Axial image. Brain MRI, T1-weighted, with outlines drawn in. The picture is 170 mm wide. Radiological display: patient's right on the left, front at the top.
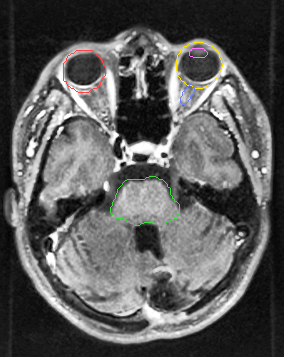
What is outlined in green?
The brainstem.
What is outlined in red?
The right eye.
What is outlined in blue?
The left optic nerve.
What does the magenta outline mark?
The left lens.
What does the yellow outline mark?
The left eye.